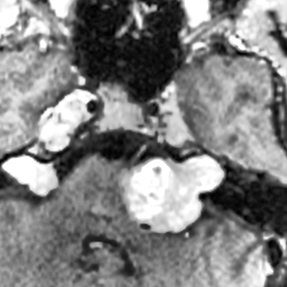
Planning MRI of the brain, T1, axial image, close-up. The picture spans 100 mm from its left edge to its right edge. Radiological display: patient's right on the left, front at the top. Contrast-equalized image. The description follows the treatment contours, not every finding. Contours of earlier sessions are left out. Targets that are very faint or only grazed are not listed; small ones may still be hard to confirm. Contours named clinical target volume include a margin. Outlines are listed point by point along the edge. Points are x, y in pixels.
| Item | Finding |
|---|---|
| Target | tumor on the left, 37 x 27 mm |
| Brainstem | outline (89, 153) (113, 153) (126, 162) (128, 231) (71, 228) (54, 216) (63, 184) |